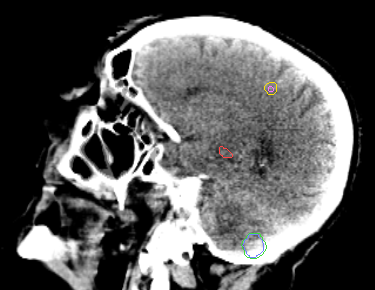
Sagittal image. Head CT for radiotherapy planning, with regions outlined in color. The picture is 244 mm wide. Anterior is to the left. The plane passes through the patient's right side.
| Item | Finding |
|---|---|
| Blue | the gross tumor volume (GTV) of a metastasis in the right cerebellar hemisphere |
| Magenta | the gross tumor volume (GTV) of a metastasis in the right precentral gyrus |
| Yellow | the planning target volume (PTV) |
| Green | the planning target volume (PTV) |
| Red | the brainstem |